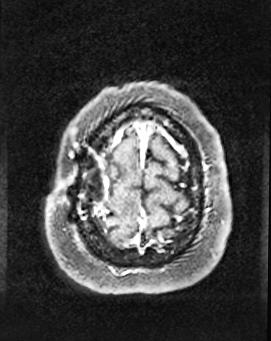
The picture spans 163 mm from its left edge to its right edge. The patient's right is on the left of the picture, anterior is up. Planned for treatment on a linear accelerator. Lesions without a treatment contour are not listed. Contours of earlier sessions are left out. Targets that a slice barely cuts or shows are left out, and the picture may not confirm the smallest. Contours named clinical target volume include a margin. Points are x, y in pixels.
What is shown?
T1-weighted MRI of the head; transverse slice.
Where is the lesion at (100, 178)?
In the right frontal region, a surgical cavity of 40 x 15 mm.